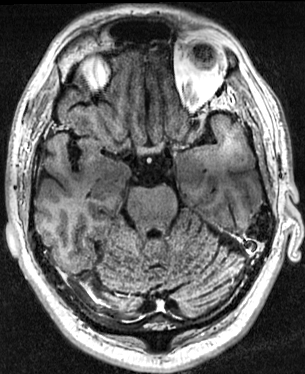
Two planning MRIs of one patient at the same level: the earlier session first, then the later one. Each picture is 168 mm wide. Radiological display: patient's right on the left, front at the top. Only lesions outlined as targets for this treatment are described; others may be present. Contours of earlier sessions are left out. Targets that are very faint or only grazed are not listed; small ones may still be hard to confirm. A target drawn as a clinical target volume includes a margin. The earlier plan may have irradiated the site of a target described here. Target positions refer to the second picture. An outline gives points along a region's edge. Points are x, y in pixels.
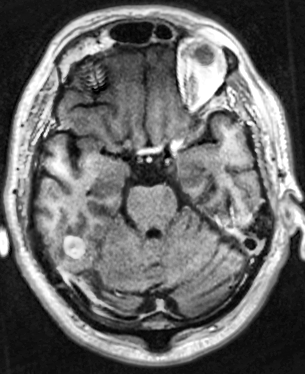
Findings: On the later scan a metastasis in the right deep temporal lobe was outlined as a new target, 14 x 11 mm, position outline 65,236 77,236 83,240 86,250 79,259 67,254; the earlier plan had no target here.